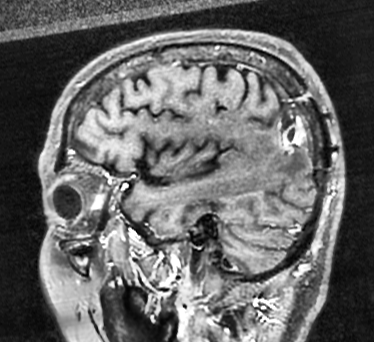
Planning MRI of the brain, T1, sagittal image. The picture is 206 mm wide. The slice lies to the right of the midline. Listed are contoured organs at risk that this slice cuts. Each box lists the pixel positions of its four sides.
Position of the right eye: box left=46, top=181, right=83, bottom=220.